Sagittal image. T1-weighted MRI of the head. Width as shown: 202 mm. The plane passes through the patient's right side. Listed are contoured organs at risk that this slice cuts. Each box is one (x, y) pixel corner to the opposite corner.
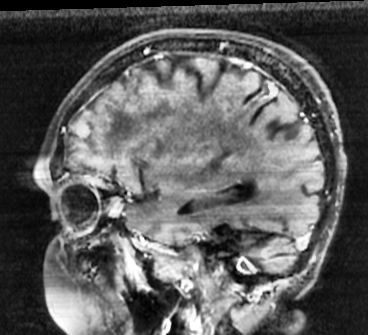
- The right lens is at box (61, 199) to (75, 214).